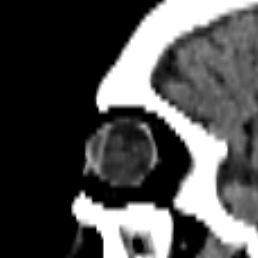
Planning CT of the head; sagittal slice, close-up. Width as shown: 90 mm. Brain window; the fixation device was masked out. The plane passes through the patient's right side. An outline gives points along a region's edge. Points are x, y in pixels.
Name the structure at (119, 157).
The right eye.
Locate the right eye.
outline (114, 117) (121, 123) (128, 117) (143, 123) (145, 133) (154, 138) (158, 156) (150, 181) (139, 192) (124, 192) (120, 198) (92, 185) (83, 174) (81, 156) (85, 136) (104, 118) (110, 123)
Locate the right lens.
outline (97, 147) (100, 150) (103, 147) (108, 153) (108, 162) (103, 169) (99, 168) (96, 159)